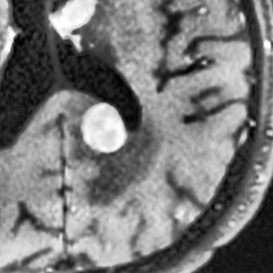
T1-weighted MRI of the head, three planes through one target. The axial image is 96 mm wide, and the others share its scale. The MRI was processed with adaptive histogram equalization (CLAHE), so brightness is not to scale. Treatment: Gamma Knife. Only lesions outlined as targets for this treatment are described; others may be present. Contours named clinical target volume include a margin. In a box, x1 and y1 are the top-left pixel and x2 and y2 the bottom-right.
Axial: 17 mm across and 18 mm from front to back, box x1=81 y1=104 x2=128 y2=154.
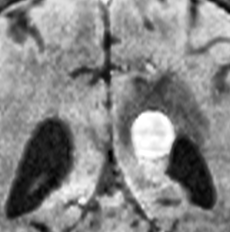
Coronal: 16 mm wide and 16 mm high, box x1=131 y1=113 x2=176 y2=159.
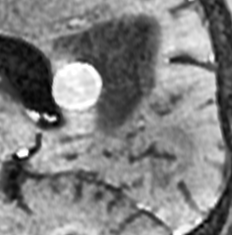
Sagittal: 18 mm from front to back and 16 mm high, box x1=52 y1=65 x2=104 y2=110.
Findings: Target: a tumor in or next to the ventricles, 17 x 18 x 17 mm (transverse, anteroposterior, craniocaudal), 2.3 mL.